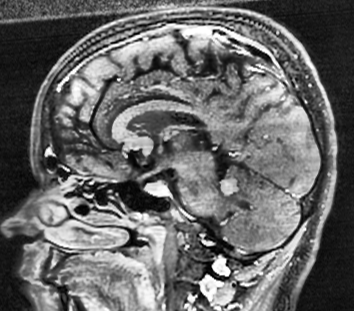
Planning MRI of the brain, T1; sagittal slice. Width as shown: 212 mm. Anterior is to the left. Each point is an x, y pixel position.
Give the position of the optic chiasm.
(147, 172)